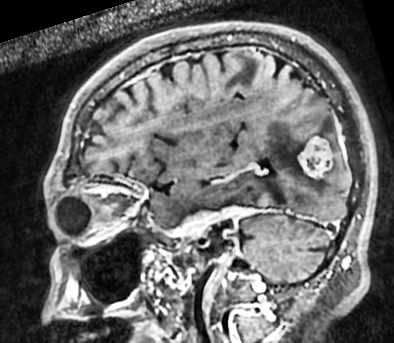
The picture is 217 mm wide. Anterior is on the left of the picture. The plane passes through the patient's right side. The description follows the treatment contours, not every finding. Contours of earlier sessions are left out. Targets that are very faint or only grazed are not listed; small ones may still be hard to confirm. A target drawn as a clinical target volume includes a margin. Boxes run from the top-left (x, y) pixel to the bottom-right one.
- Brain MRI, T1-weighted, sagittal image.
- A metastasis in the right parieto-occipital region measures 24 x 18 mm; position: box (299, 136) to (332, 180).